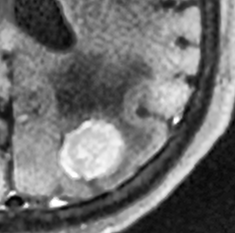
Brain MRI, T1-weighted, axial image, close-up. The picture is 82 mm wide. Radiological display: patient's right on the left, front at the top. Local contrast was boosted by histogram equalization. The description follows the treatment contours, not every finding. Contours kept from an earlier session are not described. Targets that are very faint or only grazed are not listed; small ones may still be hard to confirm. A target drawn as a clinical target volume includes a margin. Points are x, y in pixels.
Findings: There is a metastasis in the left precuneus, 25 x 21 mm, at (95, 150).
Impression: Metastasis in the left precuneus.